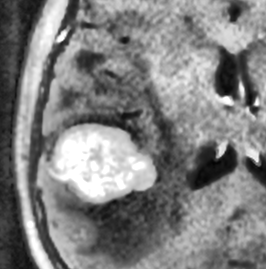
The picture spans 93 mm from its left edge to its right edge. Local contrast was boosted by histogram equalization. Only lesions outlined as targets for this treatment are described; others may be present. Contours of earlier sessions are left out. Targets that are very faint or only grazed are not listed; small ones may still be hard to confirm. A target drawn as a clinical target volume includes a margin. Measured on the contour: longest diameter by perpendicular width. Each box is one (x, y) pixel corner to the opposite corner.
- Brain MRI, T1-weighted, transverse image, close-up.
- There is a metastasis on the right, 38 x 28 mm, at box (48, 126) to (155, 204).